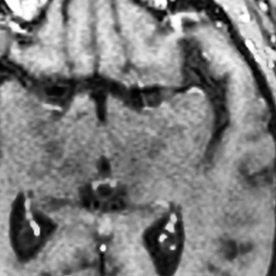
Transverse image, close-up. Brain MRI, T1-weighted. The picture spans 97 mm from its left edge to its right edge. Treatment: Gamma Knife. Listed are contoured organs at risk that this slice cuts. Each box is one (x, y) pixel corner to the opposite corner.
{"brainstem": "box (54, 114) to (150, 184)", "left optic tract": "box (105, 94) to (140, 120)", "right optic tract": "box (63, 98) to (81, 120)"}